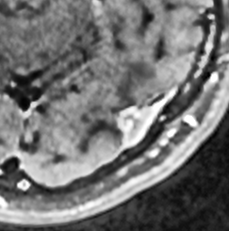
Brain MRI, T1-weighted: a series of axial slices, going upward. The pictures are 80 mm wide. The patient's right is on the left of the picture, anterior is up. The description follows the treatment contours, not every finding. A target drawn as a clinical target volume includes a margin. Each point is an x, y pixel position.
Axial: 13 mm across and 13 mm from front to back.
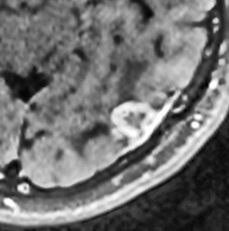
Axial: 17 mm across and 15 mm from front to back, (132, 124).
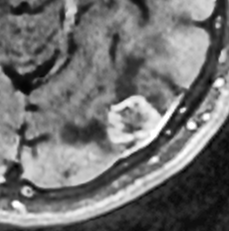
Axial: 19 mm across and 17 mm from front to back, (133, 122).
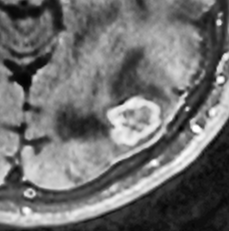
Axial: 18 mm across and 16 mm from front to back.
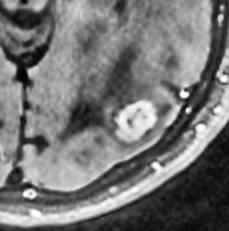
Axial: 14 mm across and 13 mm from front to back.
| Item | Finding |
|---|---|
| Target | metastasis on the left, 20 x 18 x 20 mm, 2.8 mL |